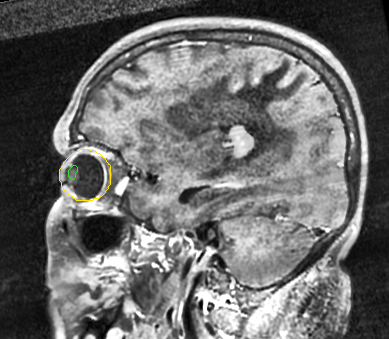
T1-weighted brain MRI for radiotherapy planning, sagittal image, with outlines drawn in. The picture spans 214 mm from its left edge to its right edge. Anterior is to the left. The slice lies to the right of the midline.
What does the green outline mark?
The right lens.
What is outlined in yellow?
The right eye.